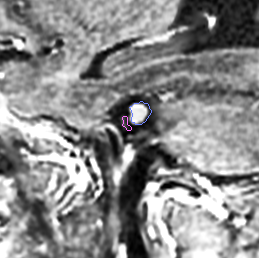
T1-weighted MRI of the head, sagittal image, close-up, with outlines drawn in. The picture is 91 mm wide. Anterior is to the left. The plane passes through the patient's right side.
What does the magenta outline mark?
The right cochlea.
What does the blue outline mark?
The gross tumor volume (GTV) of a tumor in the region of the right internal auditory canal and cerebellopontine angle.